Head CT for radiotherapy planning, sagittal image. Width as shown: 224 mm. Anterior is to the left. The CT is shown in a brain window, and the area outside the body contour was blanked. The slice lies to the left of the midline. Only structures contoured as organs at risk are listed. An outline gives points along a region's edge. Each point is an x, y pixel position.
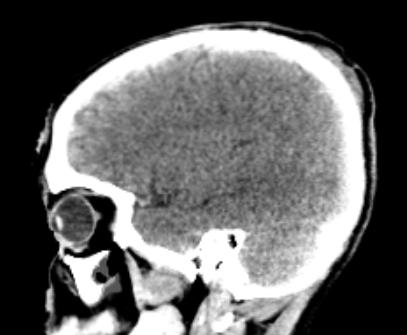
- Position of the cochlea: outline (207, 246) (215, 252) (215, 259) (204, 254).
- Left lens: outline (53, 212) (63, 213) (68, 234) (58, 234) (56, 232) (56, 227) (52, 219).
- Position of the left eye: outline (58, 198) (84, 198) (93, 206) (96, 234) (90, 247) (65, 247) (52, 232) (49, 210).